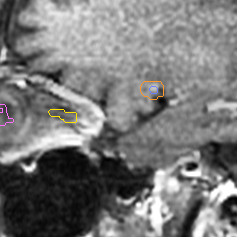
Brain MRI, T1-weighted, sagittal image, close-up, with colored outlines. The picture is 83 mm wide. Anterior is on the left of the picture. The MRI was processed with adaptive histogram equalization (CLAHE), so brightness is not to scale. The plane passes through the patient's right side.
- Blue: the gross tumor volume (GTV) of a metastasis in the right inferior frontal lobe.
- Orange: the combined planning target volume of several targets.
- Yellow: the right optic nerve.
- Magenta: the right eye.